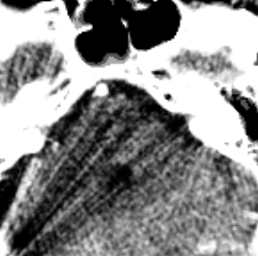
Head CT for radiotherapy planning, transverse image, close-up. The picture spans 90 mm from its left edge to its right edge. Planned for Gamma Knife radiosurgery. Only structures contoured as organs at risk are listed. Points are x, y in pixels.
- Brainstem: (117, 130).